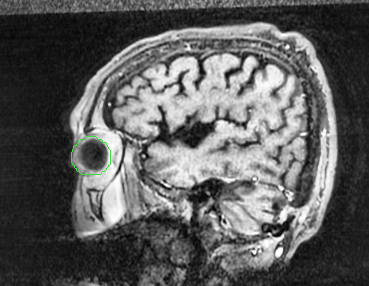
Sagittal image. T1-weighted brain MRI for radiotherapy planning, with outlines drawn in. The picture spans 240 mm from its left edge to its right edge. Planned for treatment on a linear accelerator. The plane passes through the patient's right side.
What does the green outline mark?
The right eye.